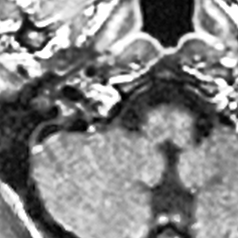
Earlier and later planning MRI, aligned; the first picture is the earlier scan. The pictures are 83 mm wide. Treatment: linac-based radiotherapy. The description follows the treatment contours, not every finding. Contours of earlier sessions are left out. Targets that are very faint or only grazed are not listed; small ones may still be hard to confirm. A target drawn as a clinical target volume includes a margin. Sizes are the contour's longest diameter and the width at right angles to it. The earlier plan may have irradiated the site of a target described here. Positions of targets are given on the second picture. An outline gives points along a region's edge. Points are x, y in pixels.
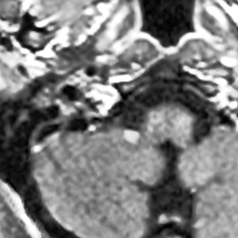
Findings: New target on the later scan: a metastasis in the right cerebellopontine region, 6 x 5 mm, position outline 126,128 139,130 140,140 128,140 125,136. The earlier plan had no target at this site.